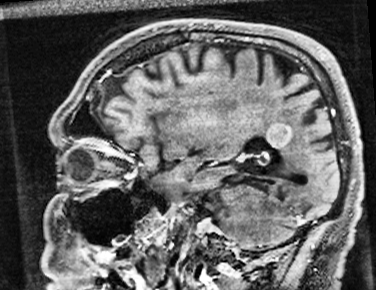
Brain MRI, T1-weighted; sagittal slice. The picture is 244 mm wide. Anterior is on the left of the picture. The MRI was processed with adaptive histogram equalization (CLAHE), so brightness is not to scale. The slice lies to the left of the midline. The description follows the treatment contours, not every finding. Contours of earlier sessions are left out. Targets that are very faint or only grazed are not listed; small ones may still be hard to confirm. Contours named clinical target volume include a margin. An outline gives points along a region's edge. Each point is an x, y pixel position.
Findings: A metastasis in the left parietal lobe measures 18 x 17 mm. Left lens: outline 70,159 71,167 69,170 66,168 66,162.
Impression: Metastasis in the left parietal lobe.